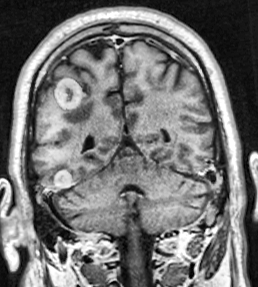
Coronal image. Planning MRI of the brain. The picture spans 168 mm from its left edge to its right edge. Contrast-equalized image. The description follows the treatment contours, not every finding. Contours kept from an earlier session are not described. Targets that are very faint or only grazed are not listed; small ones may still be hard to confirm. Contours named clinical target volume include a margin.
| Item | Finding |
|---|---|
| Target 1 | metastasis in the right posterior parietal lobe, 22 x 20 mm |
| Target 2 | metastasis in the right deep temporal lobe, 13 mm |